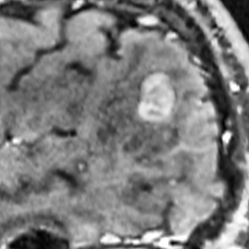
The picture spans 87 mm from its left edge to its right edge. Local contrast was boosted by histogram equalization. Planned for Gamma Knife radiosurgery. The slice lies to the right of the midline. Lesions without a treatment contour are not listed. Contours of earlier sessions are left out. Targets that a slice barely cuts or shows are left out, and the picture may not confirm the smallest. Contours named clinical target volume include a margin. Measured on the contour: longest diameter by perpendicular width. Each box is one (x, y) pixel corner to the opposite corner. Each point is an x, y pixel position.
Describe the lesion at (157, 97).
A metastasis in the right parietal lobe measures 18 x 14 mm.
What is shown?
Sagittal image, close-up. Planning MRI of the brain, T1.